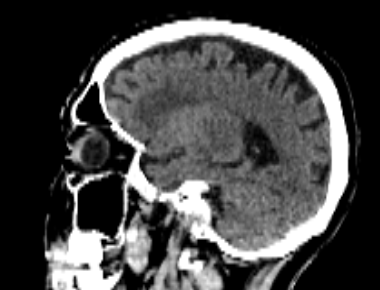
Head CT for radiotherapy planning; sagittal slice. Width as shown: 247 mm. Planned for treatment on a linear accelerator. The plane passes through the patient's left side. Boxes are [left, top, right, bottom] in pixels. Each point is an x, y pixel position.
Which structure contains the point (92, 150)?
The left eye.
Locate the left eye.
box [74, 131, 112, 171]
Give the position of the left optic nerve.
box [112, 153, 127, 162]